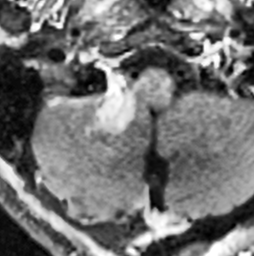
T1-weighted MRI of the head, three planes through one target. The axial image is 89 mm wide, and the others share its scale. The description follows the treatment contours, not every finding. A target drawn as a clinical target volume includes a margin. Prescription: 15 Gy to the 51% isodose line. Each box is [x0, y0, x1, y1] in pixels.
Axial: 14 mm across and 21 mm from front to back, box [98, 72, 138, 133].
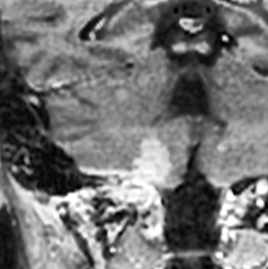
Coronal: 14 mm wide and 16 mm high.
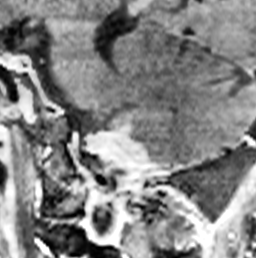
Sagittal: 26 mm from front to back and 16 mm high.
{"target": "resection cavity in the right posterior fossa, 16 x 26 x 16 mm, 2.1 mL"}